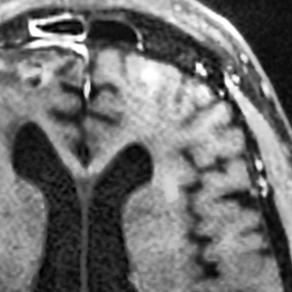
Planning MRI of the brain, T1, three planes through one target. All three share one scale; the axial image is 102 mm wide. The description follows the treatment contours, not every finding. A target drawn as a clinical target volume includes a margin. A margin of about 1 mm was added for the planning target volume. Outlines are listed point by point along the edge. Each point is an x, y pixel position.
Axial: 5 mm across and 9 mm from front to back.
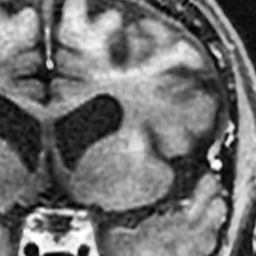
Coronal: 5 mm wide and 8 mm high.
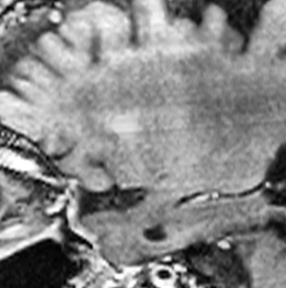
Sagittal: 8 mm from front to back and 8 mm high, outline 126,115 135,117 133,137 124,137 112,123 114,117.
{"target": "metastasis in the left internal capsule, 5 x 9 x 8 mm, 0.16 mL"}